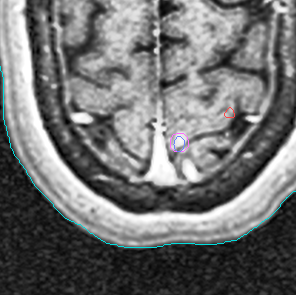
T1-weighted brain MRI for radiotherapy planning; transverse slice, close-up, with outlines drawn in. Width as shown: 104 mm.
{"magenta": "the prescription isodose surface of an earlier Gamma Knife session (18 Gy, 93% line)", "blue": "the contour of a metastasis in the left frontoparietal region, treated in an earlier session", "red": "the contour of a metastasis in the left frontal lobe, treated in an earlier session", "cyan": "the external contour of the head"}